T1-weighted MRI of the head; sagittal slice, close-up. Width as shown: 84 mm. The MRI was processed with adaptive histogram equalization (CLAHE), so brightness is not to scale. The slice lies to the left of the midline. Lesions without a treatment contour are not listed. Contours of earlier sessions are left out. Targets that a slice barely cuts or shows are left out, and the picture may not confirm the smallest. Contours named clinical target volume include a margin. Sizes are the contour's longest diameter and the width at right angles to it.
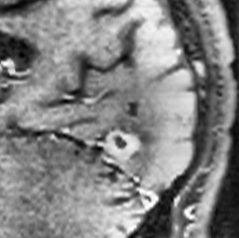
There is a metastasis on the left, 15 x 12 mm.